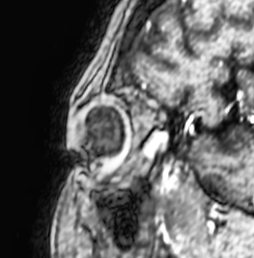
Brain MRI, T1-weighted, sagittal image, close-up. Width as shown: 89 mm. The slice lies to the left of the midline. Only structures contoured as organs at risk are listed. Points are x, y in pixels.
Findings: Left eye: (103, 135).